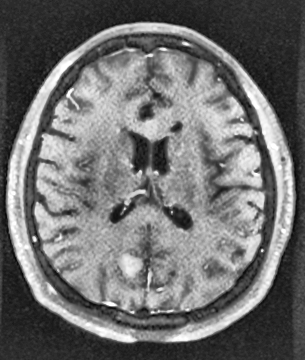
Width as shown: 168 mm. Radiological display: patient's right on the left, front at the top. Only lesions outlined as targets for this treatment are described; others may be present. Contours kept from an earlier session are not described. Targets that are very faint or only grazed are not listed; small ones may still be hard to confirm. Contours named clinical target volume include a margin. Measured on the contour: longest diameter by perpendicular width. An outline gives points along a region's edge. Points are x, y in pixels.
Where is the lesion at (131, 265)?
There is a metastasis on the right, 13 x 10 mm.
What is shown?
Head MRI for radiotherapy planning; axial slice.